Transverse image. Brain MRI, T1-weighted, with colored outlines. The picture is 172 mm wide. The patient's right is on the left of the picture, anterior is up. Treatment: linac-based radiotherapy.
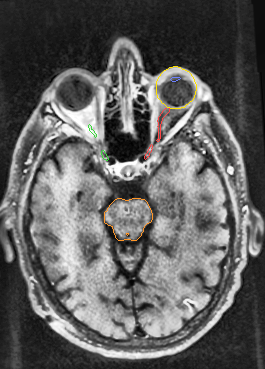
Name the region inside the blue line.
The left lens.
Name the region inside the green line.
The right optic nerve.
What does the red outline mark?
The left optic nerve.
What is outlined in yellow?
The left eye.
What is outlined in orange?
The brainstem.